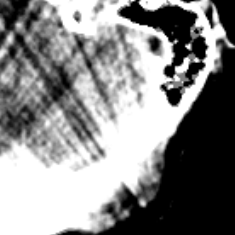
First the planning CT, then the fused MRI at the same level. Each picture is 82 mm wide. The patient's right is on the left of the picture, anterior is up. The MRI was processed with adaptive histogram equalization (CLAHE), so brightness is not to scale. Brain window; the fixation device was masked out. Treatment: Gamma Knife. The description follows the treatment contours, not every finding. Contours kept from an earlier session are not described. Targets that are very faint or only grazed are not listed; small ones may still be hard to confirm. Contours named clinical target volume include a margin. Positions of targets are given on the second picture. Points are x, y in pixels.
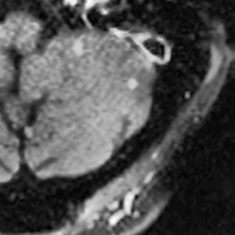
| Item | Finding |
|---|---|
| Target 1 | metastasis in the left cerebellar hemisphere, 4 mm, (78, 48) |
| Target 2 | metastasis in the left cerebellar hemisphere, 4 mm, (133, 83) |